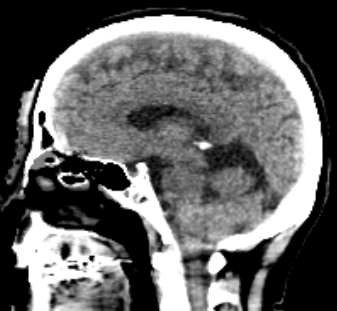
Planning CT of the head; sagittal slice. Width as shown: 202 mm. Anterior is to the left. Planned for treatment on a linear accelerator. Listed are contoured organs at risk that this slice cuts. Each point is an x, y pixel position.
Findings: Brainstem: (181, 177). Position of the optic chiasm: (140, 157).